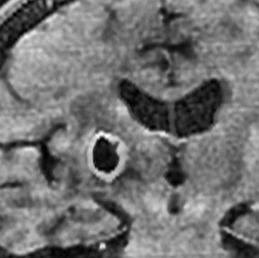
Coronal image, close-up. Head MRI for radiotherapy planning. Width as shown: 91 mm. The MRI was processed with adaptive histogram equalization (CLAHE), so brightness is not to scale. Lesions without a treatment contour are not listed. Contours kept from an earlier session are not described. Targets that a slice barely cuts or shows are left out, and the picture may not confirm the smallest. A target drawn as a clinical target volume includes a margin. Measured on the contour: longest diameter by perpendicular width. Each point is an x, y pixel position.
- A metastasis in the right deep gray matter region measures 16 mm; position: (105, 159).